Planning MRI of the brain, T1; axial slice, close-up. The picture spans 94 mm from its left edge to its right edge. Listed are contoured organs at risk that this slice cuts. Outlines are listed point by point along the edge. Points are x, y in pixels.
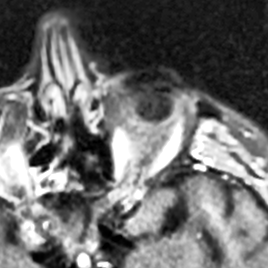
{"right optic nerve": "outline (57, 214) (60, 214) (59, 222) (64, 225) (66, 232) (71, 237) (71, 246) (64, 246) (55, 233) (53, 218)", "left eye": "outline (154, 69) (174, 75) (186, 92) (185, 113) (160, 133) (135, 127) (123, 109) (127, 84)", "optic chiasm": "outline (86, 239) (95, 242) (100, 247) (98, 255) (91, 255) (88, 252) (76, 255) (62, 253) (62, 246)"}